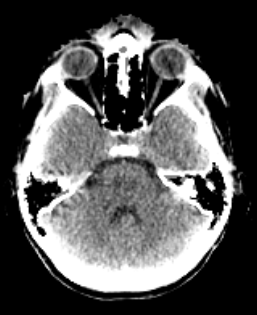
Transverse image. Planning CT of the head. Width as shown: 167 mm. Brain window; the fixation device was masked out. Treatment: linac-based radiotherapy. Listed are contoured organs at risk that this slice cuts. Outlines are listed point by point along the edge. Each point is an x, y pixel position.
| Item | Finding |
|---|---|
| Left eye | outline 169,41 185,45 193,61 190,75 180,82 166,82 153,69 153,54 |
| Brainstem | outline 111,161 123,167 132,164 143,167 150,173 156,191 144,203 109,204 98,190 98,177 |
| Left optic nerve | outline 152,106 153,112 151,116 145,120 145,117 149,113 148,109 |
| Right optic nerve | outline 97,99 98,101 100,103 101,103 101,108 96,106 95,104 95,100 |
| Right eye | outline 74,45 87,45 98,58 98,66 89,79 75,80 64,74 64,52 |